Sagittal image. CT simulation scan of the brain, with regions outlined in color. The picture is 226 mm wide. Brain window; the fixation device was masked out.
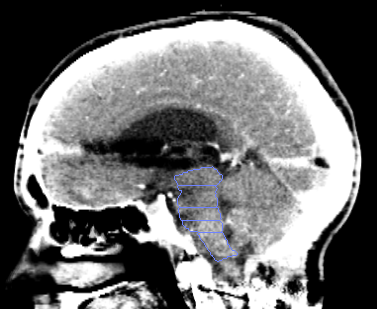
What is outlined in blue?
The brainstem.